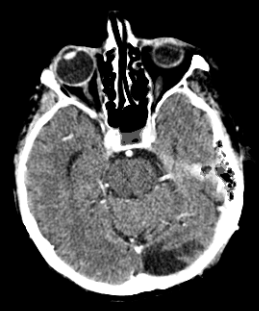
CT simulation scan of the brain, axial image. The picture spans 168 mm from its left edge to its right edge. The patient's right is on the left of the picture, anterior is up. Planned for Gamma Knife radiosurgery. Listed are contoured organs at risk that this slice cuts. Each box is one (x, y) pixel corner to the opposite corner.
Position of the left eye: box (154, 40) to (181, 67). The brainstem is at box (105, 157) to (160, 197). Right eye: box (57, 48) to (94, 86). Position of the right lens: box (66, 53) to (81, 63).